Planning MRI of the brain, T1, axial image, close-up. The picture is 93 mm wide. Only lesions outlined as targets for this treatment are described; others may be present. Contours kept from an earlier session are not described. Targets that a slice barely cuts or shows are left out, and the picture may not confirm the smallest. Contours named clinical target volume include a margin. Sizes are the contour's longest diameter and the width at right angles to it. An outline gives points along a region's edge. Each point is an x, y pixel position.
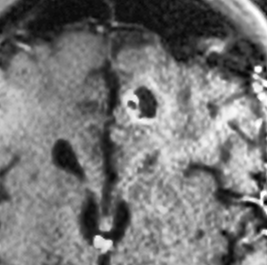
- A metastasis in the left frontal lobe measures 16 x 13 mm; position: outline (130, 89) (146, 89) (154, 96) (158, 103) (154, 127) (141, 129) (125, 116) (120, 98).